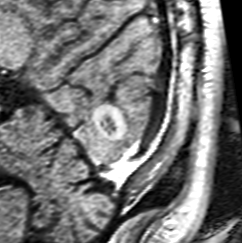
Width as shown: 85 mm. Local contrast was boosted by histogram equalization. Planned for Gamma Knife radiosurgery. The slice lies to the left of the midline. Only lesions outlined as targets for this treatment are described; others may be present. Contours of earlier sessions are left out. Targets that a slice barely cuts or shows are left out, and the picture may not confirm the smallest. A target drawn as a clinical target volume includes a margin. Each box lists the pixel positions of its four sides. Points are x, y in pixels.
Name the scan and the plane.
Sagittal image, close-up. Head MRI for radiotherapy planning.
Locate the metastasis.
A metastasis in the left occipital lobe measures 14 x 12 mm; position: box left=92, top=108, right=124, bottom=145.